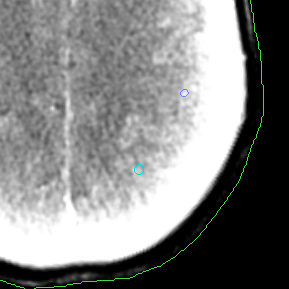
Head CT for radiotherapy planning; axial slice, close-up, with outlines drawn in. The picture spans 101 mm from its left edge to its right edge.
- Cyan: the gross tumor volume (GTV) of a metastasis in the left parietal lobe.
- Blue: the gross tumor volume (GTV) of a metastasis in the left frontoparietal region.
- Green: the external contour of the head.